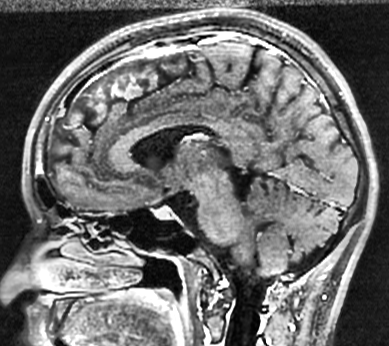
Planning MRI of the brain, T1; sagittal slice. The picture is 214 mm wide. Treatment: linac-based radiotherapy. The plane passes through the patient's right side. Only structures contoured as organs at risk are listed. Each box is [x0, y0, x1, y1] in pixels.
- Position of the brainstem: box [184, 176, 254, 267].